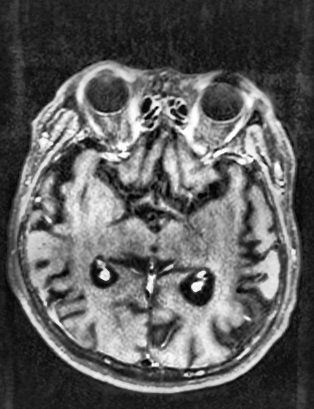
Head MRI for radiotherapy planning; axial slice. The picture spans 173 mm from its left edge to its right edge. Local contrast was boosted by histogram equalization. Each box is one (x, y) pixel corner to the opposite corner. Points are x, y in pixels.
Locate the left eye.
box (203, 74) to (248, 122)
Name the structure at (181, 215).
The left optic tract.
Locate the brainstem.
box (107, 219) to (203, 259)
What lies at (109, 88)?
The right eye.